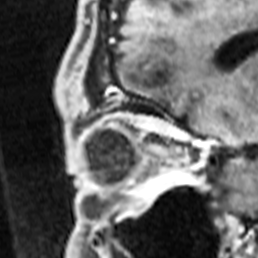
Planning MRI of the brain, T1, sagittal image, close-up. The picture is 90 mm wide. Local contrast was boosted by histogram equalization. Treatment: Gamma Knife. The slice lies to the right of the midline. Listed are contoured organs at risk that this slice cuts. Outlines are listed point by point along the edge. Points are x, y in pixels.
The right eye is at outline 108,109 128,112 149,139 145,171 120,189 93,186 71,156 82,121.